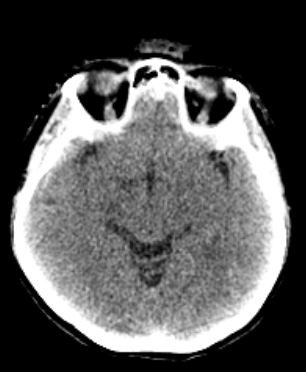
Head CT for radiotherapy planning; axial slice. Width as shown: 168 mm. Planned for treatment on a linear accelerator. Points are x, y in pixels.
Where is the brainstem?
(146, 220)